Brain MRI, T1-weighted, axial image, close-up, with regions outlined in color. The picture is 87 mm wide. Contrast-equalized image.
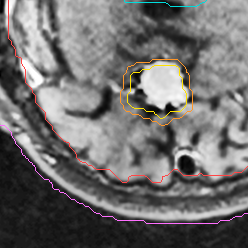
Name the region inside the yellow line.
The gross tumor volume (GTV) of a metastasis in the cerebellum.
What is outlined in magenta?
The external contour of the head.
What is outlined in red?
The brain.
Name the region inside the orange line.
The planning target volume (PTV).
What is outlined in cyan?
The brainstem.